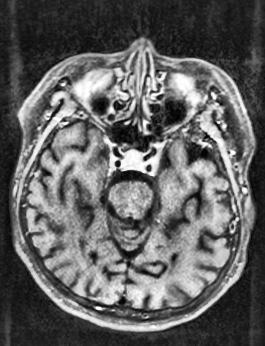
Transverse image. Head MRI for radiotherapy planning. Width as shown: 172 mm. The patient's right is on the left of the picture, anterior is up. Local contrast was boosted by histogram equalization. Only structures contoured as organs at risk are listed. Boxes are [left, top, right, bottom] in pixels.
{"brainstem": "box [108, 180, 156, 221]"}